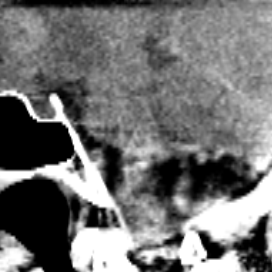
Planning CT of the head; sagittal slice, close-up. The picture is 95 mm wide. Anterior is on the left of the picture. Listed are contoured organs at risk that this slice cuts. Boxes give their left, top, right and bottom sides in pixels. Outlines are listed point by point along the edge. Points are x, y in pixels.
The brainstem is at box left=81, top=65, right=168, bottom=211. Position of the optic chiasm: outline (47, 76) (50, 77) (45, 85) (41, 85) (39, 88) (35, 88) (33, 91) (26, 91) (26, 88) (29, 85) (32, 85) (34, 82) (38, 82) (40, 79) (45, 79).